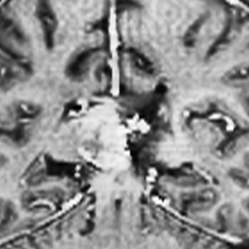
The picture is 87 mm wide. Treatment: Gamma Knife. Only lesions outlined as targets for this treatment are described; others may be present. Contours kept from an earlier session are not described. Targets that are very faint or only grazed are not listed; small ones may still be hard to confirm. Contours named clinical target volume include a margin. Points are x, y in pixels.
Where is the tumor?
A tumor, 30 x 20 mm: (107, 152).
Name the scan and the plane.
T1-weighted MRI of the head; coronal slice, close-up.